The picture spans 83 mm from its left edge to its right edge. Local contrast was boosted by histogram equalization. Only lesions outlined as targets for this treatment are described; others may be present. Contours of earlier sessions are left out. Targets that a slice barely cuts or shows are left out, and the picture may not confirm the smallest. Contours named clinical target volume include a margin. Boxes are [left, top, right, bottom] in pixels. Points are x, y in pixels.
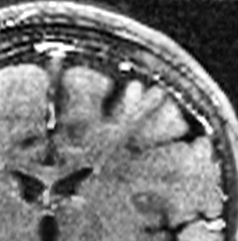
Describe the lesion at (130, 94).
There is a metastasis in the left frontal lobe, 8 mm.
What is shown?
Brain MRI, T1-weighted, coronal image, close-up.